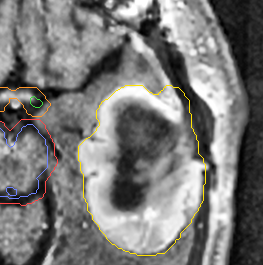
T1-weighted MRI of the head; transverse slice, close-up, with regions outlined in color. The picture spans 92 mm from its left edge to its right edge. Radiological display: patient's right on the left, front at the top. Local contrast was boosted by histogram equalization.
- Yellow: the clinical target volume in the left temporal lobe.
- Red: the planning risk volume of the brainstem, which adds a margin to it.
- Orange: the planning risk volume of the optic apparatus, which adds a margin to it.
- Green: the left optic tract.
- Blue: the brainstem.